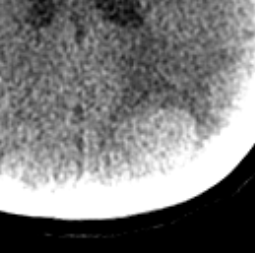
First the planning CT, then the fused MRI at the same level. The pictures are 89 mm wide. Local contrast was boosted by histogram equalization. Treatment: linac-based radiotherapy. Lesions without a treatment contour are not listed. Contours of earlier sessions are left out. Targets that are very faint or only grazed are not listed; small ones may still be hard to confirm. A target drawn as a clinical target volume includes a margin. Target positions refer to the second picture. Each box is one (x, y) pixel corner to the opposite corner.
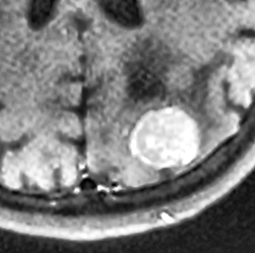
Findings: A metastasis in the left precuneus, 25 x 23 mm: box (131, 110) to (201, 169).